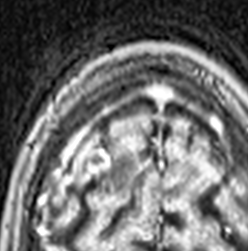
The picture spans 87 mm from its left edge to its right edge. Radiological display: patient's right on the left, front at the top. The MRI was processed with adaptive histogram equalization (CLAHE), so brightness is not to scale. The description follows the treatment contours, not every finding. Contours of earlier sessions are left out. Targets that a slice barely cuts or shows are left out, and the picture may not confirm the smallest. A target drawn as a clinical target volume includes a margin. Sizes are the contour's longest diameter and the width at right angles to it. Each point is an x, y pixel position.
Findings: T1-weighted brain MRI for radiotherapy planning; transverse slice, close-up. A metastasis in the right frontal lobe measures 13 x 12 mm; position: (91, 161).
Impression: Metastasis in the right frontal lobe.